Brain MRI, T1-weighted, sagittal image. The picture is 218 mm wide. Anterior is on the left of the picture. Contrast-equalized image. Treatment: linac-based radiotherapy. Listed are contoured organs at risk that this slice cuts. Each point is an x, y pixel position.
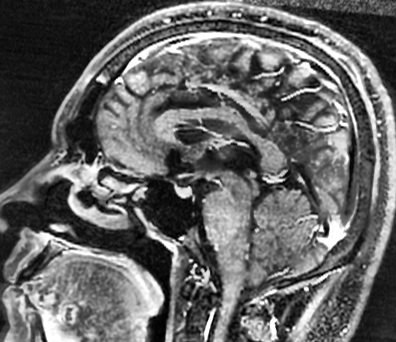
Findings: Brainstem: (225, 213). Position of the optic chiasm: (182, 176).